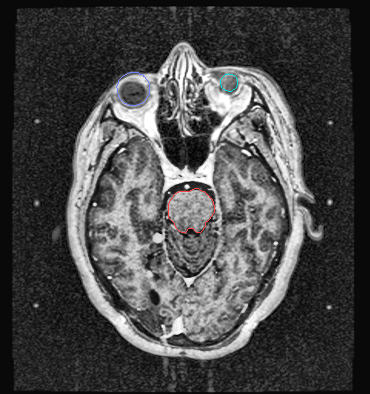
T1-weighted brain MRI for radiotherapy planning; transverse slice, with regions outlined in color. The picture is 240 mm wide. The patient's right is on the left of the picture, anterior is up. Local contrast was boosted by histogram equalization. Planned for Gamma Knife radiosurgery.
{"red": "the brainstem", "blue": "the right eye", "cyan": "the left eye"}